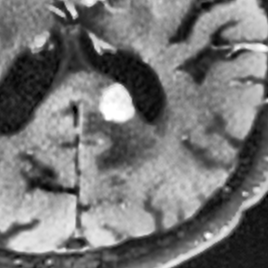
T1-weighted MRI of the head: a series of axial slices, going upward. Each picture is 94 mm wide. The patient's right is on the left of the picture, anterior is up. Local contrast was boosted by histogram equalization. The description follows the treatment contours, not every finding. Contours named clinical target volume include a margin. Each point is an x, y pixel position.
Axial: 11 mm across and 13 mm from front to back.
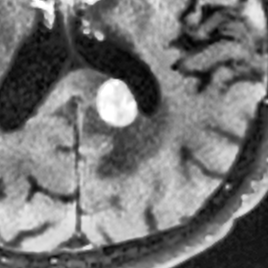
Axial: 14 mm across and 17 mm from front to back, (116, 106).
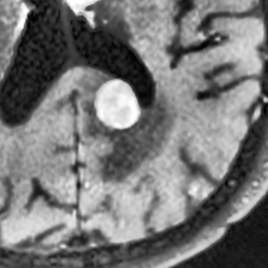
Axial: 16 mm across and 17 mm from front to back, (116, 105).
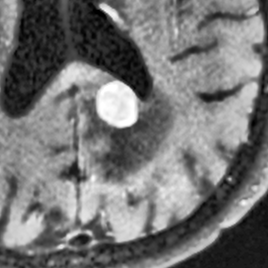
Axial: 14 mm across and 17 mm from front to back, (117, 105).
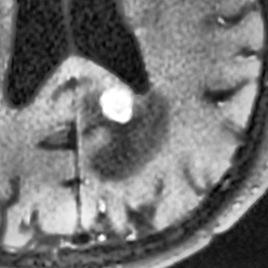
Axial: 11 mm across and 12 mm from front to back, (116, 104).
The tumor in or next to the ventricles measures 17 mm from side to side, 18 mm from front to back and 17 mm in height, with a volume of 2.3 mL.